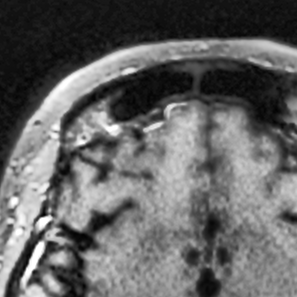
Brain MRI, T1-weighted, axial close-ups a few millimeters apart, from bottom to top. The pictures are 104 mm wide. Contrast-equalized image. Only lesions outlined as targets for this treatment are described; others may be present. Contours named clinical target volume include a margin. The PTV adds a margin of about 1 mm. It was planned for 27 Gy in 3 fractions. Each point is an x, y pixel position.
Axial: 8 mm across and 6 mm from front to back (largest piece), (154, 123); (171, 104).
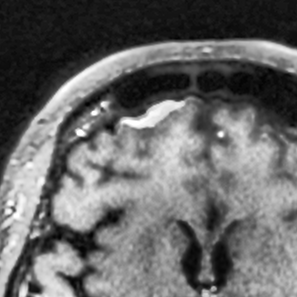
Axial: 22 mm across and 9 mm from front to back, (153, 114).
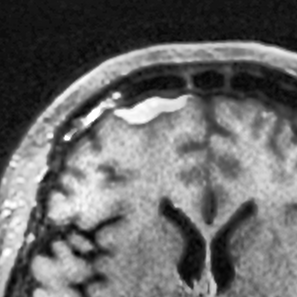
Axial: 26 mm across and 9 mm from front to back.
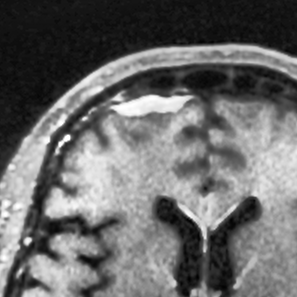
Axial: 26 mm across and 6 mm from front to back, (145, 103).
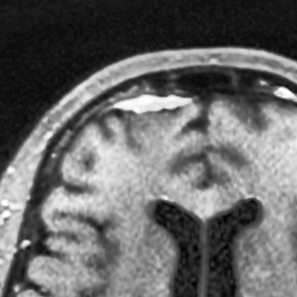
Axial: 27 mm across and 5 mm from front to back.
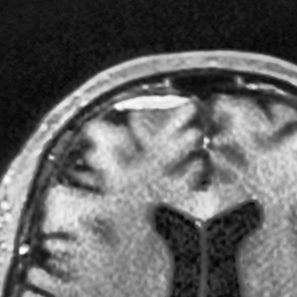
Axial: 23 mm across and 5 mm from front to back, (139, 101).
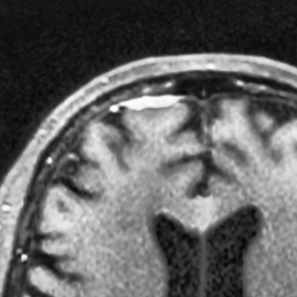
Axial: 23 mm across and 5 mm from front to back.
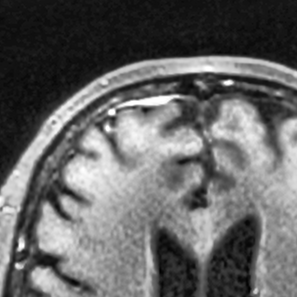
Axial: 22 mm across and 5 mm from front to back, (150, 99).
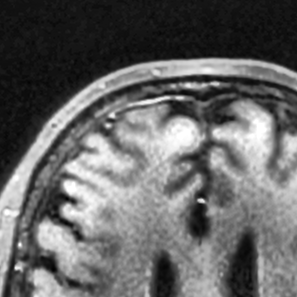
Axial: 14 mm across and 4 mm from front to back, (160, 98).
Findings: The metastasis in the right frontal lobe measures 28 mm from side to side, 13 mm from front to back and 27 mm in height, with a volume of 1.9 mL.